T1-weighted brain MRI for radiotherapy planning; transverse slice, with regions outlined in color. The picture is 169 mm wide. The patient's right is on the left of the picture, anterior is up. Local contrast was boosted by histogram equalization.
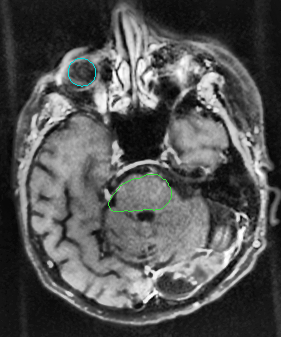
- Green: the brainstem.
- Cyan: the right eye.